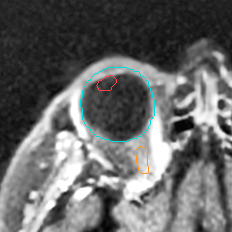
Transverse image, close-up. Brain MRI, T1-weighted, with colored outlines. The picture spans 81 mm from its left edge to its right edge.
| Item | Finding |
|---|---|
| Orange | the right optic nerve |
| Cyan | the right eye |
| Red | the right lens |